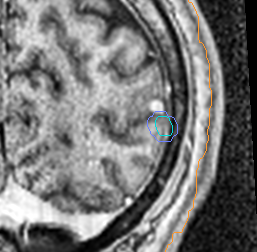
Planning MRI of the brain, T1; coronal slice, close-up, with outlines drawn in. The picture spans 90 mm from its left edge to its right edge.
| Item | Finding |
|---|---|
| Cyan | the gross tumor volume (GTV) of a metastasis in the left parieto-occipital region |
| Blue | the planning target volume (PTV) |
| Orange | the external contour of the head |